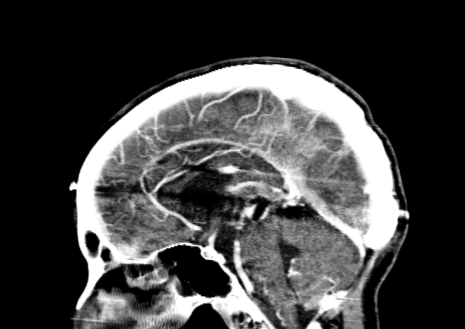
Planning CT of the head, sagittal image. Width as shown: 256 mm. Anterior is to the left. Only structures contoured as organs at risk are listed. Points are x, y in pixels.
Brainstem: (260, 253). Position of the optic chiasm: (205, 237).